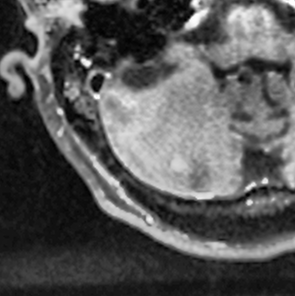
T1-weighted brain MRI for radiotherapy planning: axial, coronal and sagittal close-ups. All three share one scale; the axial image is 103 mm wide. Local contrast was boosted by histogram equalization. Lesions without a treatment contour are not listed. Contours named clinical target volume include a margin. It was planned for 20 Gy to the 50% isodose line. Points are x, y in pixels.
Axial: 6 mm across and 5 mm from front to back, (178, 165).
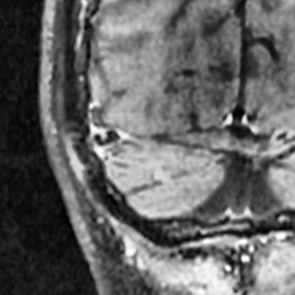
Coronal: 7 mm wide and 5 mm high, (159, 173).
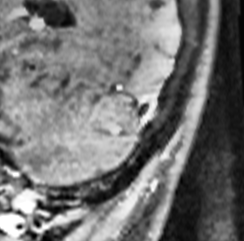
Sagittal: 5 mm from front to back and 5 mm high, (112, 125).
Findings: Target: a metastasis in the right cerebellar hemisphere, 7 x 5 x 5 mm (transverse, anteroposterior, craniocaudal), 0.07 mL.